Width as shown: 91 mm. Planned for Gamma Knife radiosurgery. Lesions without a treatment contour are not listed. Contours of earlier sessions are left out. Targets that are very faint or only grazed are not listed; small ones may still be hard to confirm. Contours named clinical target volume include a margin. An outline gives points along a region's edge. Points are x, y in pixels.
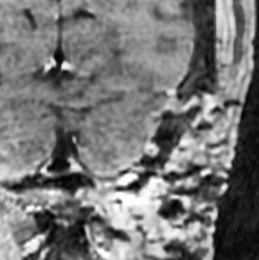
- Coronal image, close-up. Planning MRI of the brain.
- A surgical cavity in the left cerebellar hemisphere, 28 x 19 mm: outline 130,160 171,160 171,164 163,171 123,173 123,169 128,167 127,162; outline 171,96 187,100 187,106 203,113 188,129 187,145 174,158 137,158 153,111.